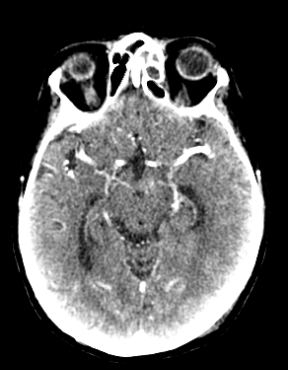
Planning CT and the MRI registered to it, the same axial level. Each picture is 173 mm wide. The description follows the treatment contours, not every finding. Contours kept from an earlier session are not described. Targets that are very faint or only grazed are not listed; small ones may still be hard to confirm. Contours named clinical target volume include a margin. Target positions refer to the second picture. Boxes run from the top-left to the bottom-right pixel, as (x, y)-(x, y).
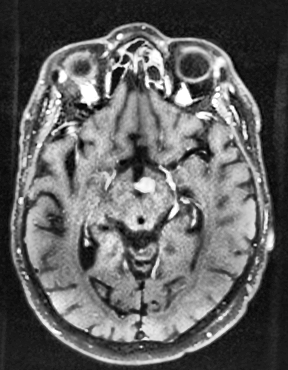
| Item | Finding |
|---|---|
| Target | tumor on the left, 13 x 10 mm, box (134, 177)-(156, 192) |